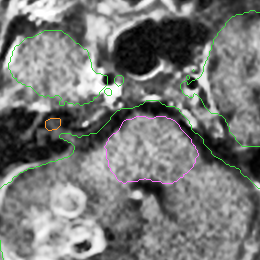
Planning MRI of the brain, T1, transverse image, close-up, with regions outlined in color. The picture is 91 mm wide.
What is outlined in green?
The brain.
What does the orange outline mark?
The right cochlea.
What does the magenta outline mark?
The brainstem.